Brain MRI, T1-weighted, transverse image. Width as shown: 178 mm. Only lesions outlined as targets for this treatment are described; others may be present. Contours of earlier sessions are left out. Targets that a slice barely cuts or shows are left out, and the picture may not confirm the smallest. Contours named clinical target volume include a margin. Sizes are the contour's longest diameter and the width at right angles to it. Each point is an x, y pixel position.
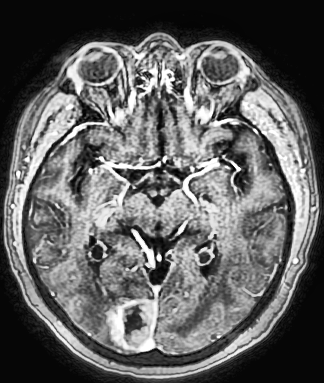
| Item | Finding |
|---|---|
| Target | metastasis in the right parieto-occipital region, 32 x 29 mm, (133, 324) |
| Left lens | (216, 54) |
| Right lens | (99, 54) |
| Right eye | (101, 66) |